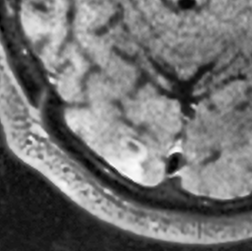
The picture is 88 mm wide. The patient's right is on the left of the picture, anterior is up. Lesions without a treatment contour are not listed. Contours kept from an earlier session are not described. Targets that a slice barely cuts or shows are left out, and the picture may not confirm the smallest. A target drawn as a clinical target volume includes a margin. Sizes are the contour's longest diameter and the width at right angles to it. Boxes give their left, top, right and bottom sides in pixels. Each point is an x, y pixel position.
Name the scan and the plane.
Transverse image, close-up. T1-weighted MRI of the head.
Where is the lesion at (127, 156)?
A metastasis in the right occipital lobe measures 18 x 14 mm.